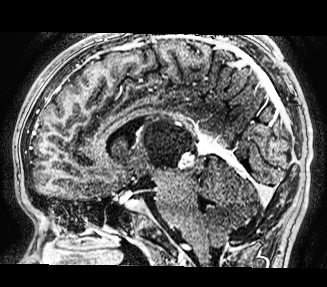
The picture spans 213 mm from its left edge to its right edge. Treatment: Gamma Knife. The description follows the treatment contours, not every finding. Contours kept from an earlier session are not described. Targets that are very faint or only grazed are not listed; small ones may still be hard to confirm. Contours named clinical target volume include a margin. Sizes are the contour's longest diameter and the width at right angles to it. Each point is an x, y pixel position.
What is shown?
T1-weighted MRI of the head; sagittal slice.
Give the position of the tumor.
There is a tumor on the right, 13 x 7 mm, at (181, 165); (188, 155).
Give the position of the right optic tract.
(138, 175)